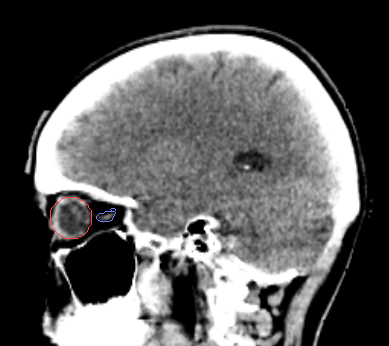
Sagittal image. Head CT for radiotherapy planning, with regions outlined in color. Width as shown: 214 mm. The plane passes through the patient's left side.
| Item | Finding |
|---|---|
| Red | the left eye |
| Blue | the left optic nerve |